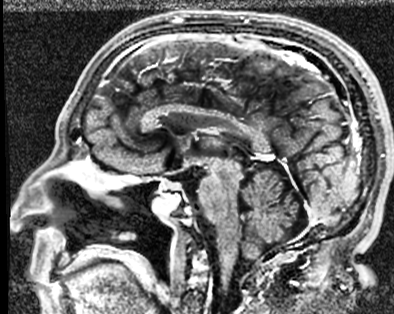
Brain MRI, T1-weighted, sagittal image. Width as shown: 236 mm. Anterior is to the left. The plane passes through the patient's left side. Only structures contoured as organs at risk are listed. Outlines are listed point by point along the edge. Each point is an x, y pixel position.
{"optic chiasm": "outline 183,162 186,162 186,165 184,169 178,171 176,173 176,174 173,174 172,175 166,175 167,174 169,172 169,171 172,171 173,170 176,170 178,169 181,166 180,164 181,164", "brainstem": "outline 201,157 240,161 247,175 241,179 236,202 240,227 234,260 219,255 217,231 205,216 199,185 209,173 206,160"}